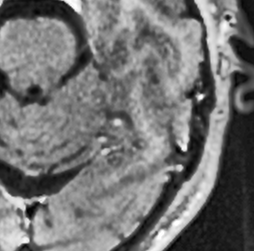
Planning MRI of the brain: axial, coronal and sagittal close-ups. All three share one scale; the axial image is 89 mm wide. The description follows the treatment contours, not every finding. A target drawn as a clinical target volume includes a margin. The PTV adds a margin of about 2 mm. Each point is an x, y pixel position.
Axial: 2 mm across and 2 mm from front to back, (118, 118).
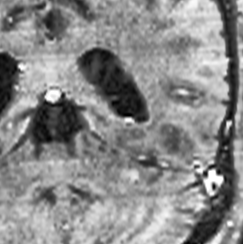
Coronal: 2 mm wide and 2 mm high, (143, 159).
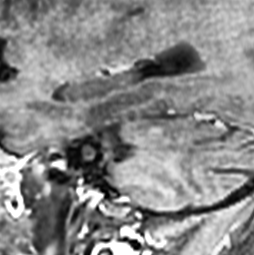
Sagittal: 2 mm from front to back and 2 mm high, (168, 113).
The metastasis on the left measures 2 mm from side to side, 2 mm from front to back and 2 mm in height, with a volume of 0.005 mL.